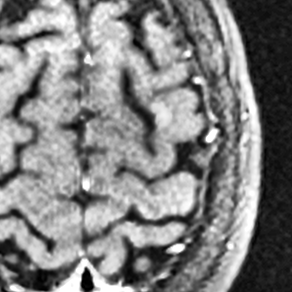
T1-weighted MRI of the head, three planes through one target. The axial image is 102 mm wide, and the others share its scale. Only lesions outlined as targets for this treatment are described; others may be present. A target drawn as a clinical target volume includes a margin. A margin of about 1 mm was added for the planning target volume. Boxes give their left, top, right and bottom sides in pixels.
Axial: 7 mm across and 9 mm from front to back, box left=149, top=104, right=169, bottom=129.
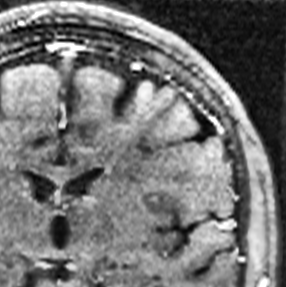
Coronal: 7 mm wide and 7 mm high, box left=130, top=85, right=149, bottom=105.
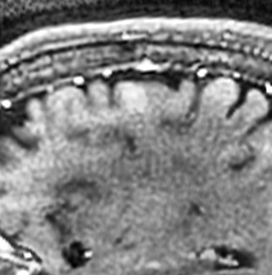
Sagittal: 8 mm from front to back and 7 mm high.
Findings: Target: a metastasis in the left frontal lobe, 8 x 9 x 7 mm (transverse, anteroposterior, craniocaudal), 0.18 mL.